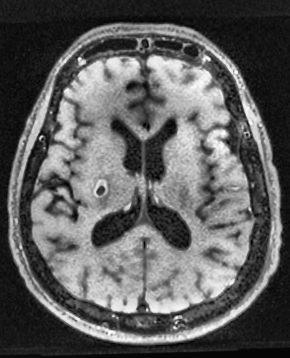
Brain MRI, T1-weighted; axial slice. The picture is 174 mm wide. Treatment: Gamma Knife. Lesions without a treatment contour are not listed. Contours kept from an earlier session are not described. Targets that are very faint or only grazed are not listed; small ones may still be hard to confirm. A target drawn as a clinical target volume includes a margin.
Findings: In the right thalamus, a metastasis of 12 x 9 mm.
Impression: Metastasis in the right thalamus.